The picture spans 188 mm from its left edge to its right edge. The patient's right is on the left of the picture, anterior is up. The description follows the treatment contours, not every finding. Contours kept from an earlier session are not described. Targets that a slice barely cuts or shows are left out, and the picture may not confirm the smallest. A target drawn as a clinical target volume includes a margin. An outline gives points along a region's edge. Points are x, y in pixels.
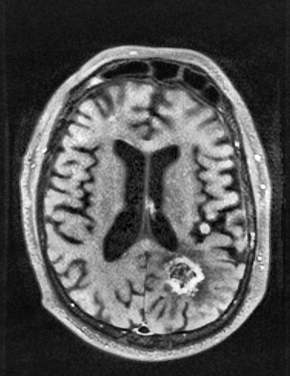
{"study": "T1-weighted MRI of the head; axial slice", "target": "metastasis in the left periventricular region, 27 x 23 mm, outline (183, 256) (199, 266) (205, 275) (195, 296) (177, 295) (165, 279) (164, 265)"}